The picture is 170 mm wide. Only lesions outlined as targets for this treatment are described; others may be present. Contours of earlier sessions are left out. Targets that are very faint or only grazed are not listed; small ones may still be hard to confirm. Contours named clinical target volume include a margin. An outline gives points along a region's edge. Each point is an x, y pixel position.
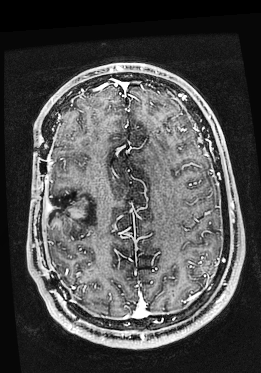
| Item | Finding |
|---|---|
| Study | T1-weighted MRI of the head; transverse slice |
| Target | tumor in the right frontoparietal region, 28 x 17 mm, outline (73, 202) (85, 202) (86, 217) (80, 227) (71, 232) (53, 230) (50, 219) |